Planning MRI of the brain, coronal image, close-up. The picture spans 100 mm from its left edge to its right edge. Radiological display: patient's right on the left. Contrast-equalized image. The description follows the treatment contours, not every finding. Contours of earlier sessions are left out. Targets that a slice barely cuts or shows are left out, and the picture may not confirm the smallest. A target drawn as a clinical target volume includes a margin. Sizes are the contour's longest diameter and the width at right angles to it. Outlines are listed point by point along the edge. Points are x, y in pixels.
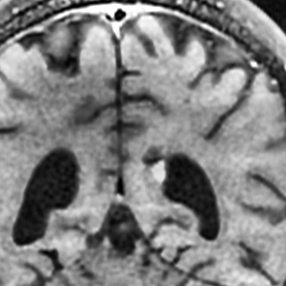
{"target": "tumor in the left parietal lobe, 7 mm, outline 159,162 169,162 171,165 169,171 171,177 168,180 155,177 153,167"}